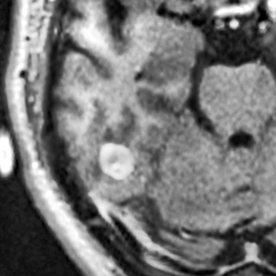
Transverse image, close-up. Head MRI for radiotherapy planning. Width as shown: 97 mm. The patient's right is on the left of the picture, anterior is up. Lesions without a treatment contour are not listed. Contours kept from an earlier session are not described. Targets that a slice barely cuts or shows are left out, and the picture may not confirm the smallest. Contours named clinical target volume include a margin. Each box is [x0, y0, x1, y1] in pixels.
- A metastasis in the right deep temporal lobe measures 14 x 12 mm; position: box [101, 144, 134, 178].